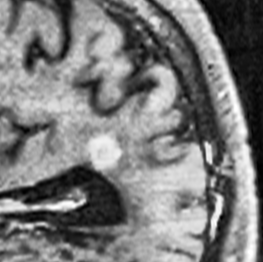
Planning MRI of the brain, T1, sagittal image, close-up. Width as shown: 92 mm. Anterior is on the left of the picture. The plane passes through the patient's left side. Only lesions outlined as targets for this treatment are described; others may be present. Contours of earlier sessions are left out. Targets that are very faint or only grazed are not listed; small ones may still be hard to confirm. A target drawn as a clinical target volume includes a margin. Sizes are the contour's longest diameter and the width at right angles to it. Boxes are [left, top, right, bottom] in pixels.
- A metastasis in the left parietal lobe, 14 x 12 mm: box [87, 131, 121, 169].